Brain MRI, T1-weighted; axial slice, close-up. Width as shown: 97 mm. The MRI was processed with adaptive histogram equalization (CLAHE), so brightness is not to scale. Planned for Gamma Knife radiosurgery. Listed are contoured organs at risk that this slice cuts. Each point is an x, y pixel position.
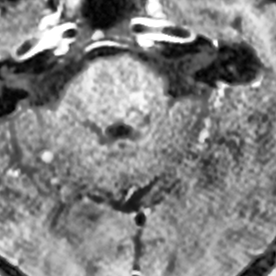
{"brainstem": "(125, 89)"}